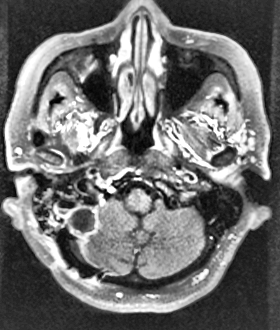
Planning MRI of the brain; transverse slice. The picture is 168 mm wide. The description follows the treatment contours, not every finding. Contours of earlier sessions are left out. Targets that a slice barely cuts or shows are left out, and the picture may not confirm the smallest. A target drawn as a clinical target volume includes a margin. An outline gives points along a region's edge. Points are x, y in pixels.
- A clinical target volume around a surgical cavity in the right cerebellar hemisphere measures 24 x 23 mm; position: outline 75,205 95,205 100,214 100,229 86,245 66,228 64,217.